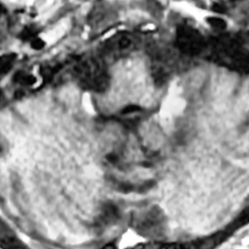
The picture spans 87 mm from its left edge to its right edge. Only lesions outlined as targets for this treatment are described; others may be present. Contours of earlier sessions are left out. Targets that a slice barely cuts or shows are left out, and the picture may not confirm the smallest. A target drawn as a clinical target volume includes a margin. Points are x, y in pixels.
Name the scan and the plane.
Brain MRI, T1-weighted, axial image, close-up.
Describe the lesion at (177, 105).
A tumor in the left cerebellar hemisphere measures 14 x 9 mm.